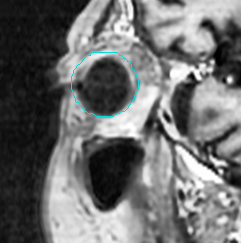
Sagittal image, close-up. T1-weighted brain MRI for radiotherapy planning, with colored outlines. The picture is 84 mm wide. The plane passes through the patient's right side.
- Cyan: the right eye.